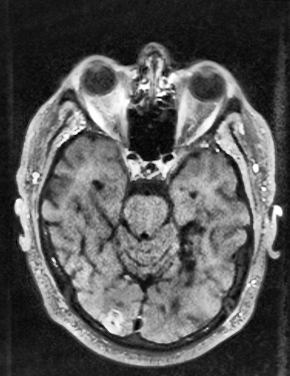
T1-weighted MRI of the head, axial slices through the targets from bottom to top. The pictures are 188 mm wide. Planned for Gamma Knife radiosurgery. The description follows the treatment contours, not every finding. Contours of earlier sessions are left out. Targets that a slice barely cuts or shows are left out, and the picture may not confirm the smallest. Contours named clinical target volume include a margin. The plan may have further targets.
There is a metastasis in the right occipital lobe, 18 x 16 mm.
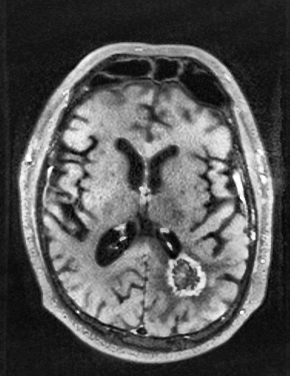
In the left periventricular region, a metastasis of 30 x 28 mm.
Two targets were outlined, 10.5 mL in all. Largest target: metastasis in the left periventricular region, 8.5 mL.